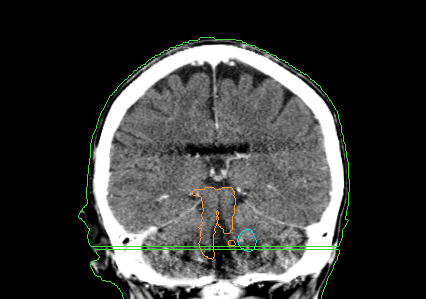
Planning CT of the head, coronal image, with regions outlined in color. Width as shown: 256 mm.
{"cyan": "the gross tumor volume (GTV) of a metastasis in the left cerebellar hemisphere", "green": "the external contour of the head", "orange": "the brainstem"}